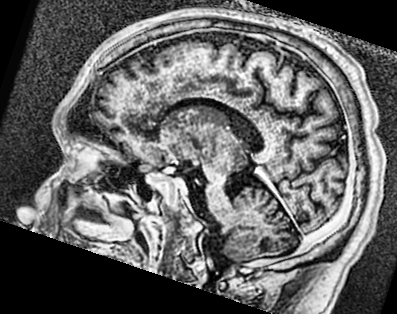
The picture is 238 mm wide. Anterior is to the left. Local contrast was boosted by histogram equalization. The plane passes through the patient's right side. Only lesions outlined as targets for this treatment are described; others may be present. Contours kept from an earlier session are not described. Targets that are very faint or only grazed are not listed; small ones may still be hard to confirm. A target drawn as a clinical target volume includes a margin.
T1-weighted brain MRI for radiotherapy planning, sagittal image. On the right, a clinical target volume of 68 x 50 mm.